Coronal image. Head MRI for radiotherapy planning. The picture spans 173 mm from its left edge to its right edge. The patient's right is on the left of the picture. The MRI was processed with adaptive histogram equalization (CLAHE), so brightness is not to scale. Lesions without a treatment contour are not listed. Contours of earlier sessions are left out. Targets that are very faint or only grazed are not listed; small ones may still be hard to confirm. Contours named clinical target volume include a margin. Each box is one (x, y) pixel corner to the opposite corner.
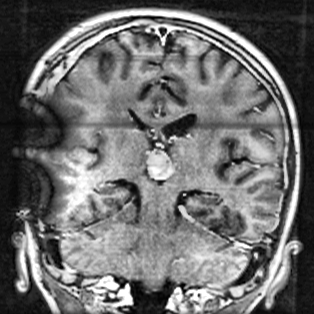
A tumor in or next to the ventricles, 16 x 14 mm: box (147, 150) to (170, 159); box (147, 161) to (174, 181).